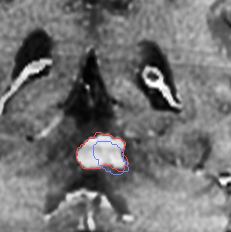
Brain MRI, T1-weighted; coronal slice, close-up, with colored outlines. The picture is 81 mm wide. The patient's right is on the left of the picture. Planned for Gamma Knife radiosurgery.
- Red: the gross tumor volume (GTV) of a metastasis in the left cerebellar hemisphere.
- Blue: the contour of a metastasis in the left cerebellar hemisphere, treated in an earlier session.